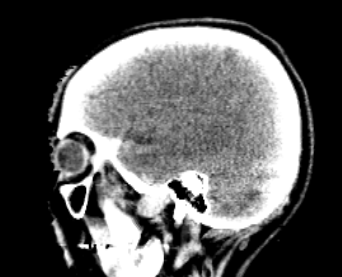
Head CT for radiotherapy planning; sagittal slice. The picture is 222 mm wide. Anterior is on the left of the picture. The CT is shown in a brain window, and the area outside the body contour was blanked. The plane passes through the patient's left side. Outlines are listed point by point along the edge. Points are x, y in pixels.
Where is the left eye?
outline 67,139 86,147 86,167 76,176 60,175 50,161 51,150